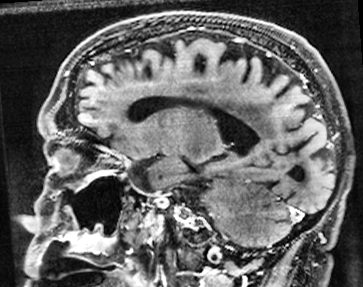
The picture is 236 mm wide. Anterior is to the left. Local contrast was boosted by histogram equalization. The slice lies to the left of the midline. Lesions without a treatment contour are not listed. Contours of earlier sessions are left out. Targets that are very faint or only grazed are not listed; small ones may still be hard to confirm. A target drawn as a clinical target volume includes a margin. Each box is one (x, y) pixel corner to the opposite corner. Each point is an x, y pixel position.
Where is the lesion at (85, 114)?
In the left frontal lobe, a metastasis of 8 x 6 mm.
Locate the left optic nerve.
box (120, 161) to (129, 164)
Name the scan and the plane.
Brain MRI, T1-weighted; sagittal slice.